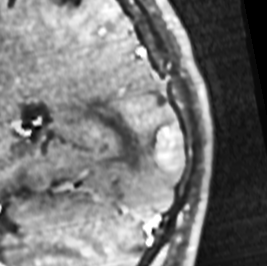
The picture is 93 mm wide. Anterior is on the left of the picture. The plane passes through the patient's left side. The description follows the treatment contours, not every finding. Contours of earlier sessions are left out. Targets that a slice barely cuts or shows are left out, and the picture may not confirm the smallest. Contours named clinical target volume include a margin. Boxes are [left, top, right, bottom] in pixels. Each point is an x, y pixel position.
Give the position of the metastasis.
A metastasis in the left occipital lobe, 16 x 11 mm: box [155, 126, 185, 169].
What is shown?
Sagittal image, close-up. T1-weighted MRI of the head.